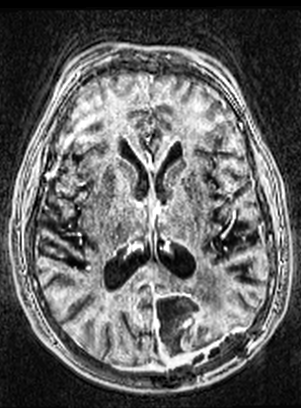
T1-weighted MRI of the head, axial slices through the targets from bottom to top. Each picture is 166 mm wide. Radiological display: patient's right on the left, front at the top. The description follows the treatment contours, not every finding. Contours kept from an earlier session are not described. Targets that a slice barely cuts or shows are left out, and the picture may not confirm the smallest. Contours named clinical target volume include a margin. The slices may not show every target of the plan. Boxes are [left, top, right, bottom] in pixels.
A clinical target volume around a surgical cavity in the left parieto-occipital region, 45 x 36 mm: box [152, 291, 210, 370].
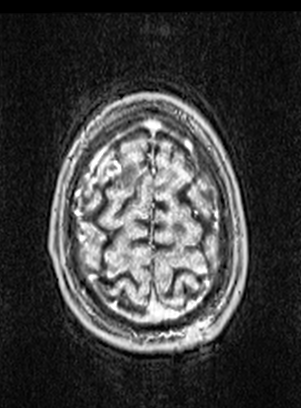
There is a metastasis in the right frontal lobe, 13 x 12 mm, at box [99, 157, 120, 178].
Two targets were outlined, 27.8 mL in all. The largest is the clinical target volume around a surgical cavity in the left parieto-occipital region, 27.0 mL.